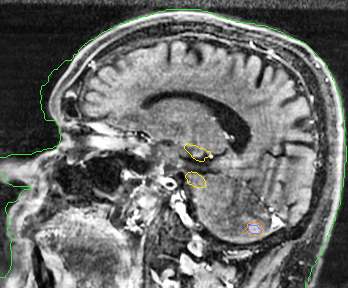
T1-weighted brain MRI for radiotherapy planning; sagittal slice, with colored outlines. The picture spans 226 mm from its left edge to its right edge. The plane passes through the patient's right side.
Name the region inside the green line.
The external contour of the head.
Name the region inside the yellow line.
The brainstem.
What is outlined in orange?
The planning target volume (PTV).
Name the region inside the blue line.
The gross tumor volume (GTV) of a metastasis in the right cerebellar hemisphere.